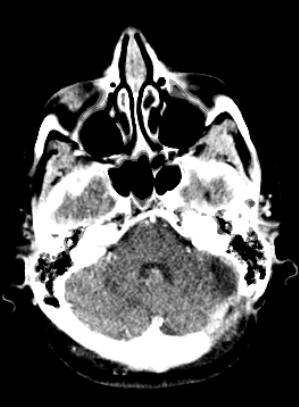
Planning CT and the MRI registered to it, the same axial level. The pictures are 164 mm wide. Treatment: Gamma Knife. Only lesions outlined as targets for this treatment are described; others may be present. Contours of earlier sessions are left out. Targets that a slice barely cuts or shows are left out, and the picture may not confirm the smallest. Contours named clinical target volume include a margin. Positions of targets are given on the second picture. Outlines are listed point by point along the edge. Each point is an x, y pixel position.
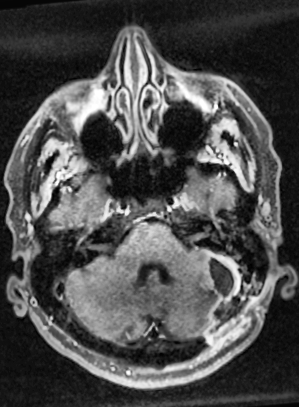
A surgical cavity in the left cerebellar hemisphere, 45 x 24 mm: outline 204,250 220,253 236,261 240,264 242,276 239,294 242,298 242,315 218,331 209,331 207,327 209,311 216,303 211,300 213,296 210,293 215,290 209,287 204,272.